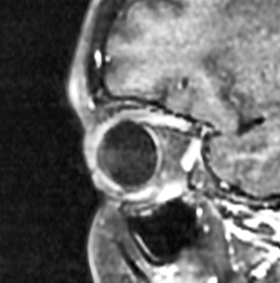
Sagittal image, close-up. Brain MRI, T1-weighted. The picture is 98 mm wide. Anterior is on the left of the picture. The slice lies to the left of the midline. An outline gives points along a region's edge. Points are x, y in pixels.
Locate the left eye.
outline 114,118 141,120 161,142 161,173 131,197 106,194 84,169 89,136
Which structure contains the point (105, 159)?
The left lens.
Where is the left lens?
outline 106,148 112,154 112,169 106,173 98,165 101,150